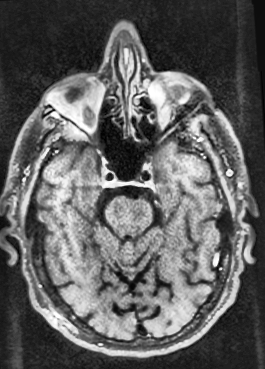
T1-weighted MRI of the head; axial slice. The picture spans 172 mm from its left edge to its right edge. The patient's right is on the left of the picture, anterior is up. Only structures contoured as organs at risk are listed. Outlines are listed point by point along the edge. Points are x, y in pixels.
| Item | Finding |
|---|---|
| Left eye | outline 177,76 185,80 188,93 184,98 174,100 166,97 163,87 170,77 |
| Right eye | outline 72,76 85,79 89,87 87,100 79,107 70,107 59,95 63,80 |
| Brainstem | outline 129,196 147,199 153,206 153,220 139,236 118,237 105,220 104,209 113,197 |